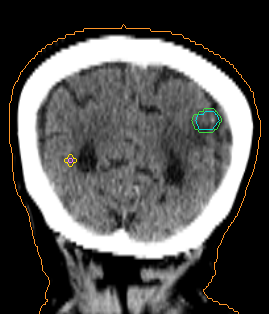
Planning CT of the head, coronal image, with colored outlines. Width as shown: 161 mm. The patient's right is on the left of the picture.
{"cyan": "the gross tumor volume (GTV) of a metastasis in the left parietal lobe", "yellow": "the planning target volume (PTV)", "green": "the planning target volume (PTV)", "magenta": "the gross tumor volume (GTV) of a metastasis in the right temporal lobe", "orange": "the external contour of the head"}